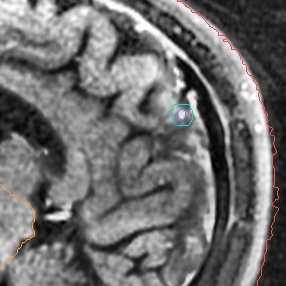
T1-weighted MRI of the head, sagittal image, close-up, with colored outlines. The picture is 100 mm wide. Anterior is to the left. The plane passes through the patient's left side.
{"blue": "the gross tumor volume (GTV) of a metastasis in the left paracentral lobule", "cyan": "the combined planning target volume of several targets", "orange": "the brainstem", "red": "the external contour of the head"}